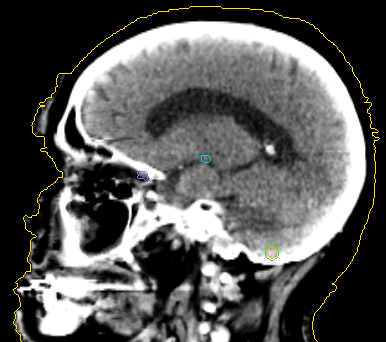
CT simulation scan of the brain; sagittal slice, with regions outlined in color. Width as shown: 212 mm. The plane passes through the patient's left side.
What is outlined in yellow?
The external contour of the head.
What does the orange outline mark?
The gross tumor volume (GTV) of a metastasis in the left cerebellar hemisphere.
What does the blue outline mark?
The left optic nerve.
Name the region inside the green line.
The combined planning target volume of several targets.
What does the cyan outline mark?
The left optic tract.